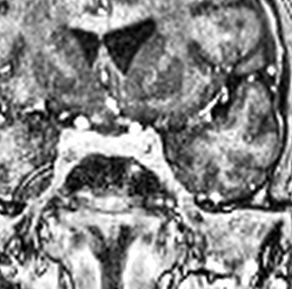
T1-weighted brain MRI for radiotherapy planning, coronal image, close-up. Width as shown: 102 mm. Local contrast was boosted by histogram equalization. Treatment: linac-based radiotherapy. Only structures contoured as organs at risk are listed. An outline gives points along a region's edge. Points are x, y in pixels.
Position of the optic chiasm: outline (99, 122) (132, 122) (133, 127) (100, 128).